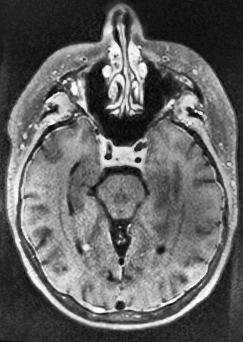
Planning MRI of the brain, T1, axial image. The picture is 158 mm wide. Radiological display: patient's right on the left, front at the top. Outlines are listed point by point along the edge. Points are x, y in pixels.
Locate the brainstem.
outline 112,176 135,177 143,187 144,197 128,219 113,219 107,205 98,198 99,190